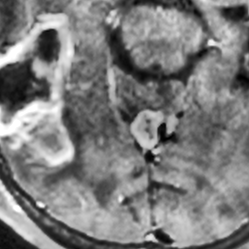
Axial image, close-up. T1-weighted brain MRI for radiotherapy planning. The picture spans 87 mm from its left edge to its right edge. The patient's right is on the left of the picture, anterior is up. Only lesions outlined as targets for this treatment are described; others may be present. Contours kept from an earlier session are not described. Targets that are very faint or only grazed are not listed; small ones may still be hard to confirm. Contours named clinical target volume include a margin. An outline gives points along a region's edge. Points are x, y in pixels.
A metastasis in the cerebellar vermis measures 18 x 15 mm; position: outline 144,109 173,115 177,121 175,132 148,152 128,133 130,123. The brainstem is at outline 141,3 181,11 201,26 205,44 181,72 137,72 130,63 122,28.